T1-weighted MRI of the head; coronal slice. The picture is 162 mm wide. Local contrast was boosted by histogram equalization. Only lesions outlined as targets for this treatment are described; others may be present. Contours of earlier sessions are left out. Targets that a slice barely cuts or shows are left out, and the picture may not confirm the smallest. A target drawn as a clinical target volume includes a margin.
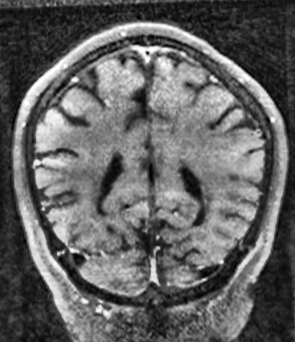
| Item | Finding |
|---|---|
| Target | metastasis in the right precentral gyrus, 4 mm |